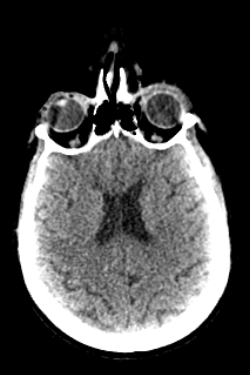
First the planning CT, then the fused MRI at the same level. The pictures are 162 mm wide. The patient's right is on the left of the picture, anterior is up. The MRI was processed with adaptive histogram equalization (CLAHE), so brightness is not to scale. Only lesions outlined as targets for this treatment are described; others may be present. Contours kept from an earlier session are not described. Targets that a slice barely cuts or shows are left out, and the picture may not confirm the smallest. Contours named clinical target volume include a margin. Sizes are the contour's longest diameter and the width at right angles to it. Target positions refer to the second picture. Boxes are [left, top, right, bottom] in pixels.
Right lens: box [59, 96, 72, 103].
Position of the right eye: box [46, 88, 89, 132].
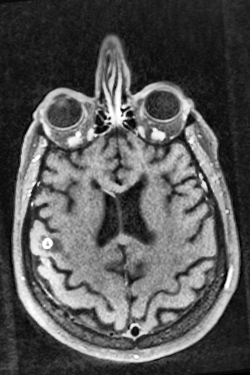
Findings: A metastasis in the right parietal lobe measures 8 x 7 mm; position: box [41, 237, 52, 249].